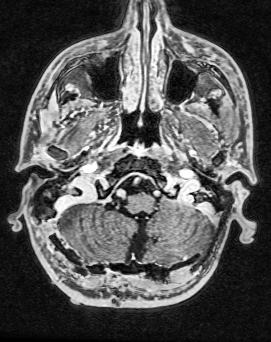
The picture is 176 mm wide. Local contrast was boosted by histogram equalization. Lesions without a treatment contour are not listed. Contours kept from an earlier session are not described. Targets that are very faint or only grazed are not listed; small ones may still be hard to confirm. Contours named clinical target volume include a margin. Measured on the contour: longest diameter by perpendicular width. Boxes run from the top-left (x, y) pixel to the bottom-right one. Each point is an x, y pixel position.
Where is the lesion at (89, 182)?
On the right, a tumor of 37 x 18 mm.
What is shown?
Axial image. Planning MRI of the brain, T1.